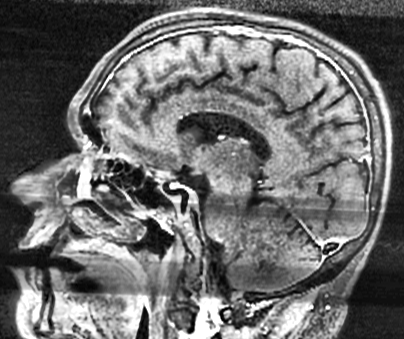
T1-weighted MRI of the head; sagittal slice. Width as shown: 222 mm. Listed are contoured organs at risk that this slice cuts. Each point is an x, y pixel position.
Position of the brainstem: (226, 214).